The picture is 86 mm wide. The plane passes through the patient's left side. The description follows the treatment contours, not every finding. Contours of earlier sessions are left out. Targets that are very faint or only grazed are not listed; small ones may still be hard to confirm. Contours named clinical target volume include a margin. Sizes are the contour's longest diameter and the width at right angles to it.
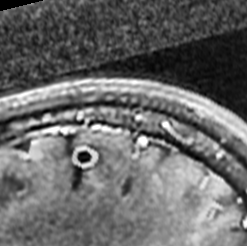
Brain MRI, T1-weighted; sagittal slice, close-up. There is a metastasis in the left parietal lobe, 10 x 9 mm.